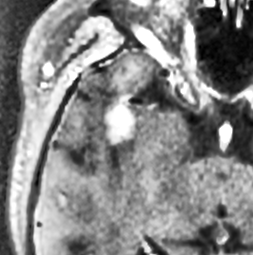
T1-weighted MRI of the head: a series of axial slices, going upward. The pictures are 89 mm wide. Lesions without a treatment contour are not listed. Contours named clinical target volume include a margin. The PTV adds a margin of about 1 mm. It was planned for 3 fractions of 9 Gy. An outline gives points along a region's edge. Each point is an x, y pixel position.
Axial: 11 mm across and 16 mm from front to back, outline 120,97 129,98 127,102 136,116 136,125 132,139 114,143 106,137 104,117 108,107.
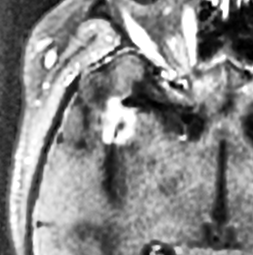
Axial: 13 mm across and 17 mm from front to back, outline 115,97 121,99 120,103 124,107 133,109 137,116 135,136 121,146 110,146 102,140 101,113 108,100.
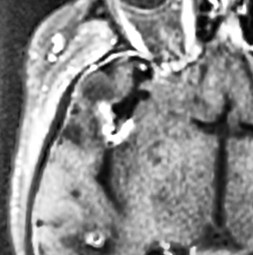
Axial: 15 mm across and 15 mm from front to back (largest piece), outline 76,91 79,91 81,96 78,100 78,102 73,101 74,93; outline 101,102 110,102 113,106 113,113 118,118 136,121 129,138 118,146 104,140 101,134 102,126 94,116 96,105.
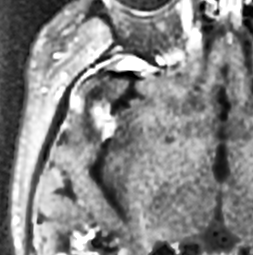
Axial: 11 mm across and 13 mm from front to back (largest piece), outline 72,88 77,88 83,94 85,102 82,105 83,111 81,117 69,125 68,130 62,130 66,118 66,109 71,106 69,98; outline 98,102 109,104 109,112 118,124 111,139 102,138 102,130 97,126 93,115 88,109 94,107.
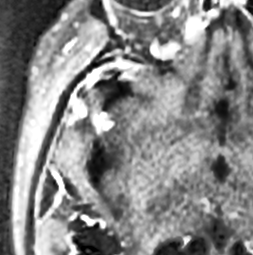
Axial: 18 mm across and 15 mm from front to back.
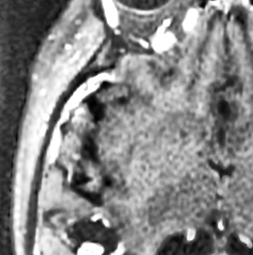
Axial: 7 mm across and 7 mm from front to back.
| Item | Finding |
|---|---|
| Target | metastasis in the right temporal lobe, 26 x 20 x 20 mm, 2.2 mL |